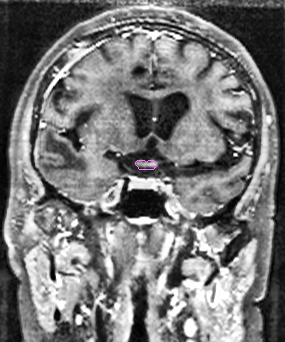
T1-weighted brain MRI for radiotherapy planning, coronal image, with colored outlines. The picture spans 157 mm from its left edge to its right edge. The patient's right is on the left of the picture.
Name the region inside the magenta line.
The optic chiasm.